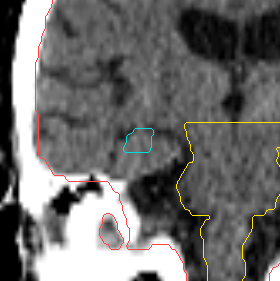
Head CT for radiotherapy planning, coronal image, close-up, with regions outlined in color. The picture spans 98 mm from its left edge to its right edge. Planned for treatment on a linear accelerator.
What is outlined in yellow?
The brainstem.
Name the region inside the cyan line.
The right hippocampus.
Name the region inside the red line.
The brain.